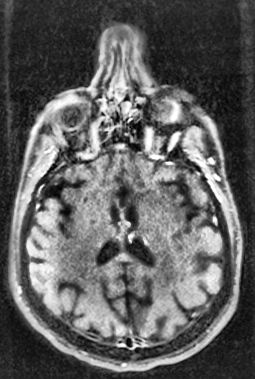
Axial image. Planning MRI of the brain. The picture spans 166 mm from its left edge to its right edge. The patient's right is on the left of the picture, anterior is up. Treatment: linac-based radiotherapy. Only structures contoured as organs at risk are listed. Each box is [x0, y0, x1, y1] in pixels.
Position of the left optic nerve: box [154, 136, 165, 153]. The right eye is at box [55, 98, 89, 133].